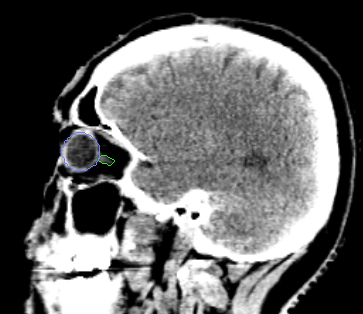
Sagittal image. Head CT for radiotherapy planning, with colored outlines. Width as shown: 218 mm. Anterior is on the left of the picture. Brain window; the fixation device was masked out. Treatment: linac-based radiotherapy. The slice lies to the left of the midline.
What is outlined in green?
The left optic nerve.
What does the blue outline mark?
The left eye.